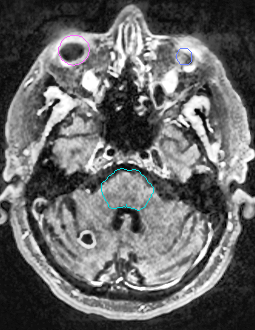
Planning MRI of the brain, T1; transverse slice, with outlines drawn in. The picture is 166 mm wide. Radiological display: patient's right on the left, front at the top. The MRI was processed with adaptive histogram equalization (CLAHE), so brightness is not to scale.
{"cyan": "the brainstem", "blue": "the left eye", "magenta": "the right eye"}